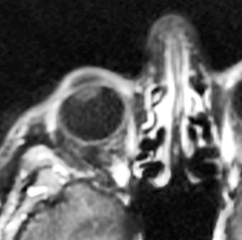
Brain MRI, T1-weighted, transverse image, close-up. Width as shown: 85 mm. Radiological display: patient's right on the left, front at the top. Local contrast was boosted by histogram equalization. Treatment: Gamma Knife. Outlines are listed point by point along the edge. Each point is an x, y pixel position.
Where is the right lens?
outline (86, 87) (101, 89) (102, 98) (98, 103) (76, 101) (76, 91)
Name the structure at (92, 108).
The right eye.
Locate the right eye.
outline (86, 75) (105, 77) (124, 96) (124, 121) (103, 140) (73, 135) (59, 110) (66, 88)